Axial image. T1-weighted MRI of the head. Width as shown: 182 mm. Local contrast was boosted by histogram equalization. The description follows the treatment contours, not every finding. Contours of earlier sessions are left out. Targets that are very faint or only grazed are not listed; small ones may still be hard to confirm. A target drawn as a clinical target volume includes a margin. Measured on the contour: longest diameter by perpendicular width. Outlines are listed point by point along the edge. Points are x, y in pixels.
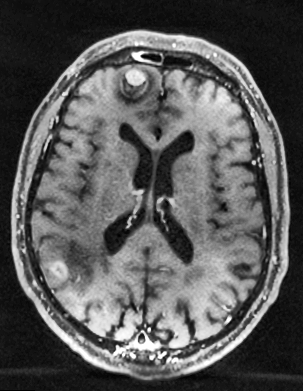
- A metastasis in the right frontal lobe, 11 x 9 mm: outline (132, 70) (144, 73) (146, 75) (146, 81) (141, 85) (132, 85) (129, 81) (129, 73).